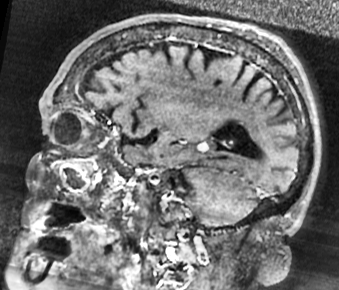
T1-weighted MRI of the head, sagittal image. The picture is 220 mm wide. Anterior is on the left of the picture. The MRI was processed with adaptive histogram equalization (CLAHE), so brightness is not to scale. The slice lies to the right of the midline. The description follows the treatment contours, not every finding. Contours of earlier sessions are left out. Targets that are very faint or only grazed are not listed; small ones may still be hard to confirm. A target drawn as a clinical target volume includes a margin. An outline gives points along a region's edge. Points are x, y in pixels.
{"target": "metastasis in the right hippocampus, 9 x 8 mm, outline (198, 146) (207, 146) (208, 153) (205, 156) (197, 156) (196, 149)"}